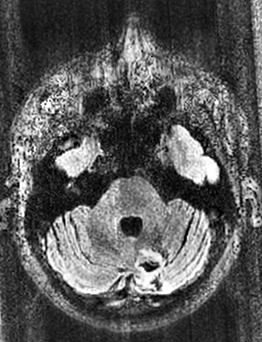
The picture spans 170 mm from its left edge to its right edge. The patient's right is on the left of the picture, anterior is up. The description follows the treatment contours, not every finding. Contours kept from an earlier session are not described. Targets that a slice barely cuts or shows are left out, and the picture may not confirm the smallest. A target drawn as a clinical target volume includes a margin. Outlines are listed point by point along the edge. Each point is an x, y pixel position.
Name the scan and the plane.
Planning MRI of the brain, axial image.
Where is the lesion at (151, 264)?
There is a resection cavity in the left posterior fossa, 36 x 26 mm.
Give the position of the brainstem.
outline 132,178 144,178 155,188 161,202 161,210 155,216 120,218 108,212 109,188 118,180